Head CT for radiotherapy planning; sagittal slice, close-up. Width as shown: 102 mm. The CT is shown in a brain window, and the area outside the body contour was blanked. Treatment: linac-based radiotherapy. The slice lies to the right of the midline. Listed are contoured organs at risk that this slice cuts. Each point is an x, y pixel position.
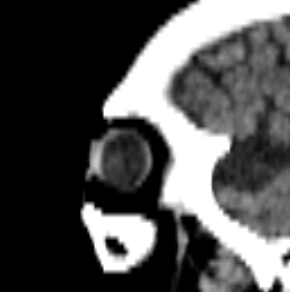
- Right eye: (118, 162).